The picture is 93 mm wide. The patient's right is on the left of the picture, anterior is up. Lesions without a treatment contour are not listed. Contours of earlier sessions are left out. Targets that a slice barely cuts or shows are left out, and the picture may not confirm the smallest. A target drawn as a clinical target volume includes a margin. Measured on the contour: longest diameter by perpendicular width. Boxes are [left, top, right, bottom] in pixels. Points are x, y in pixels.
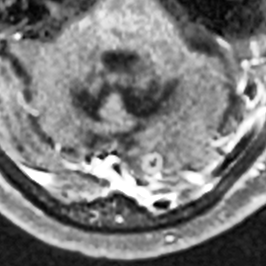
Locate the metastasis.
A metastasis along the left side of the tentorium measures 9 mm; position: box [140, 154, 164, 177].
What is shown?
Planning MRI of the brain, T1, transverse image, close-up.